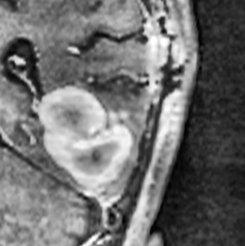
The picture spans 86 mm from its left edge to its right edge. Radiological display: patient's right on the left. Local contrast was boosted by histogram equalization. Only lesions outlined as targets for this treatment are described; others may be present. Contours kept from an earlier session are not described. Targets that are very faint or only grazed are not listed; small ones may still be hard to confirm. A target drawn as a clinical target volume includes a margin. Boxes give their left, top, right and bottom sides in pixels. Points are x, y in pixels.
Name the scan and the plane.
T1-weighted MRI of the head, coronal image, close-up.
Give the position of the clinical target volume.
A clinical target volume in the left temporal lobe, 42 x 32 mm: box left=36, top=90, right=136, bottom=199.